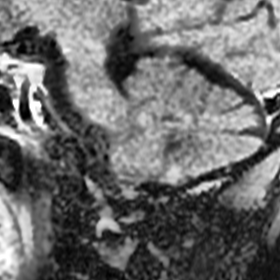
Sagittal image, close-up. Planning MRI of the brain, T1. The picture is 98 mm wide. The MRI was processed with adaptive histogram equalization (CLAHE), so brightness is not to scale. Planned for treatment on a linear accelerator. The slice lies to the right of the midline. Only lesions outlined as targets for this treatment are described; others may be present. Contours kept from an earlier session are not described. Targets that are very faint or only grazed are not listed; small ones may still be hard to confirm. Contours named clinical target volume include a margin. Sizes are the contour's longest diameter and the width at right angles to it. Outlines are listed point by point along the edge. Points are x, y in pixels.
A metastasis in the right cerebellar hemisphere, 8 x 6 mm: outline 169,167 177,168 180,180 173,187 165,187 159,181. Brainstem: outline 52,25 110,29 104,41 104,74 118,90 119,108 106,119 88,122 78,116 63,74 72,59 46,33. Right optic tract: outline 40,28 45,30 45,33 42,36 37,36 37,35 34,31 38,30.